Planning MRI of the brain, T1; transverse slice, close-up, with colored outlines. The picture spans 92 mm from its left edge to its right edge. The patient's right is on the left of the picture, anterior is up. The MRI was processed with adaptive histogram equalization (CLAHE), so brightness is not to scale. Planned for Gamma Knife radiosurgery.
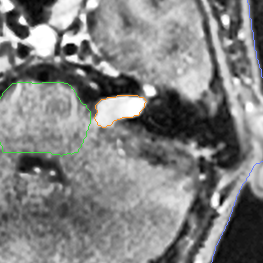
- Orange: the gross tumor volume (GTV) of a tumor in the region of the left internal auditory canal and cerebellopontine angle.
- Green: the brainstem.
- Blue: the external contour of the head.